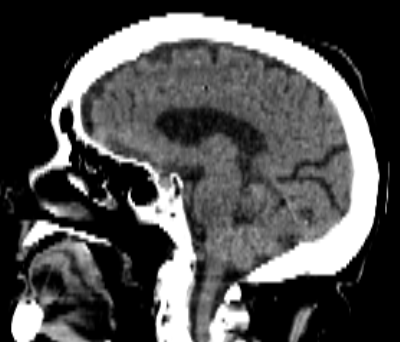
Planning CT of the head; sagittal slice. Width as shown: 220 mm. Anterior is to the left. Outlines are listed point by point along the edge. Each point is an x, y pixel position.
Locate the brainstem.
outline 202,162 239,169 244,185 233,211 231,243 224,264 207,257 205,233 195,219 194,188 201,179